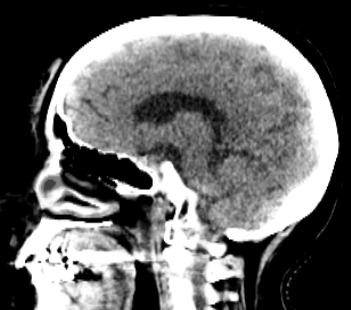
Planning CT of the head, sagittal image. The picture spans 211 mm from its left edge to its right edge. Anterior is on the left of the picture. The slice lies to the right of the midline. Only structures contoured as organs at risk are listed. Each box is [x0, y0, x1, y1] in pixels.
The brainstem is at box [171, 136, 216, 203].